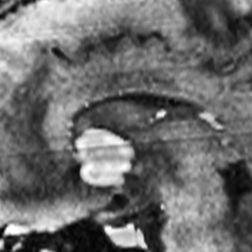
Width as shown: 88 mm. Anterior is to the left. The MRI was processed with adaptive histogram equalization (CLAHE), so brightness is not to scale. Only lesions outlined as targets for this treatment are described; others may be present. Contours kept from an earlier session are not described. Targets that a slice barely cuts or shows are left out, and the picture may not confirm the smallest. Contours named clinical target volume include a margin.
Sagittal image, close-up. Planning MRI of the brain, T1. A metastasis in or next to the ventricles measures 22 x 20 mm.